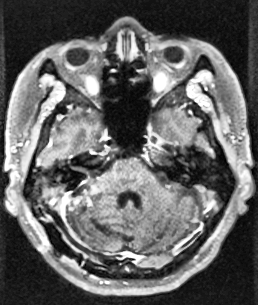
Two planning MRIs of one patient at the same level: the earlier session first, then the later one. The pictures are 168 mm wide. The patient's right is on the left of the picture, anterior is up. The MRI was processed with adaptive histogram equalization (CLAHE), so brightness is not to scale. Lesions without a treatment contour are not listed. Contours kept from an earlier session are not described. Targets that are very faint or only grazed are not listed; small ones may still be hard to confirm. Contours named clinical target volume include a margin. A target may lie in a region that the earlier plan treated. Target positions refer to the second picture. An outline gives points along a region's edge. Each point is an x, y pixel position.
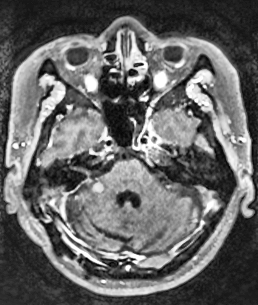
Findings: On the later scan a metastasis in the right cerebellar hemisphere was outlined as a target, 6 mm, position outline 97,182 104,186 101,192 93,190.